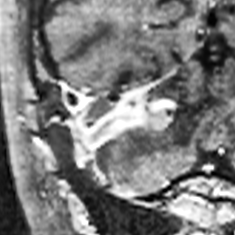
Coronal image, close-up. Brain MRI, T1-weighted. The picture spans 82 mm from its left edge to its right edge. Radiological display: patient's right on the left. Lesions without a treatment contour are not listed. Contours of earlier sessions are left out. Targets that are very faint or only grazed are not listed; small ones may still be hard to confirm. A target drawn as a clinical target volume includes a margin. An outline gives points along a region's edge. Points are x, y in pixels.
{"target": "clinical target volume in the right posterior fossa, 37 x 20 mm, outline (140, 85) (159, 85) (158, 95) (174, 103) (177, 113) (171, 128) (128, 131) (93, 159) (83, 154) (76, 142) (78, 131) (109, 111) (111, 94) (116, 90); outline (172, 70) (173, 73) (170, 75) (171, 79) (166, 79) (166, 76)"}